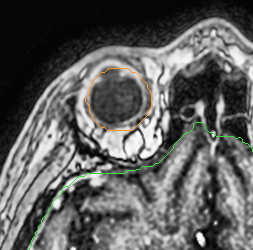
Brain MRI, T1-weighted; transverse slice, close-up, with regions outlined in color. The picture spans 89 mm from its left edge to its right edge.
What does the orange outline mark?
The right eye.
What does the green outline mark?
The brain.